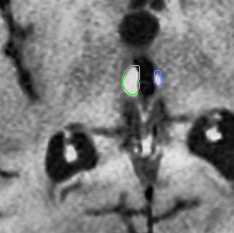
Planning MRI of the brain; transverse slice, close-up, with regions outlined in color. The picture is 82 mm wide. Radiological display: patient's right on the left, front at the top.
- Blue: the gross tumor volume (GTV) of a tumor on the left.
- Green: the gross tumor volume (GTV) of a tumor in or next to the ventricles.